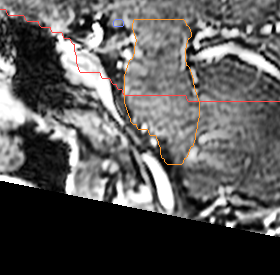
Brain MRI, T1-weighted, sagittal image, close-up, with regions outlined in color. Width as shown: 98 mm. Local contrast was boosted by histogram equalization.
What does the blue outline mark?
The optic chiasm.
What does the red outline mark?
The brain.
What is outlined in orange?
The brainstem.